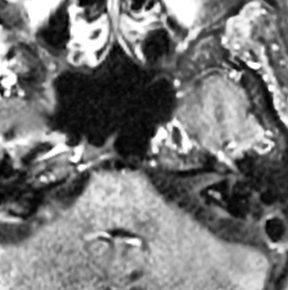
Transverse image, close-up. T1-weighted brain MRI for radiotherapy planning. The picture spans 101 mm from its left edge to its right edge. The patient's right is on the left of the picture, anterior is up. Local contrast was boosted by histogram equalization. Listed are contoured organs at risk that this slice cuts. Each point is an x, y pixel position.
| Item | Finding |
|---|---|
| Brainstem | (113, 194) |